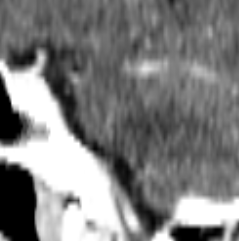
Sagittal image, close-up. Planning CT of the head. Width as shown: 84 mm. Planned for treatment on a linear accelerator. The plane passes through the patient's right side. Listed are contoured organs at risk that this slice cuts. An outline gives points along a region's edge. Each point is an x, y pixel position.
{"brainstem": "outline 86,32 136,32 140,38 132,67 150,137 143,158 133,158 127,141 117,147 98,141 79,115 74,89 81,78 70,38", "right optic nerve": "outline 8,54 13,55 11,65 6,60 6,55"}